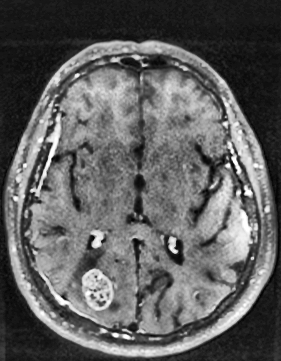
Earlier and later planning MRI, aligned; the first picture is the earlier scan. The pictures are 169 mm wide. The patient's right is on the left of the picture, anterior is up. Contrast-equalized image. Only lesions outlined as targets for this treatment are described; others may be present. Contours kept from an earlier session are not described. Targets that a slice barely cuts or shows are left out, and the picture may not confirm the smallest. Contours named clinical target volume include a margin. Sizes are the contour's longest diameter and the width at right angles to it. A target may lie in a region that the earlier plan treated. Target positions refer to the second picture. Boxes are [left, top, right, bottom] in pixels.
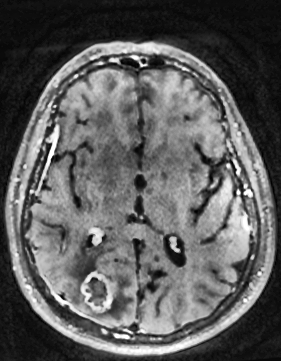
Findings: On the later scan the metastasis in the right parieto-occipital region was outlined again, 25 x 17 mm, position box [81, 273, 111, 313]. Its outlined volume was 5.3 mL in the earlier plan and is 5.7 mL now.